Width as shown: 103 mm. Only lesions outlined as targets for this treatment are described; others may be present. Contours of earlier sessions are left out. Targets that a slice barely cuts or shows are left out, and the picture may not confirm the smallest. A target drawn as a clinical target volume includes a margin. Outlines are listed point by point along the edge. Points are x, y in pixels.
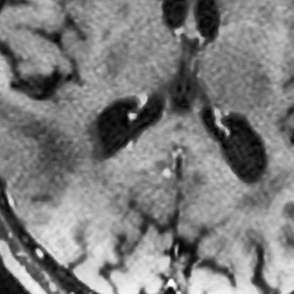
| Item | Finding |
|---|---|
| Study | Planning MRI of the brain, T1, transverse image, close-up |
| Target | metastasis in the right occipital lobe, 3 mm, outline 167,170 172,174 170,179 167,179 163,174 |